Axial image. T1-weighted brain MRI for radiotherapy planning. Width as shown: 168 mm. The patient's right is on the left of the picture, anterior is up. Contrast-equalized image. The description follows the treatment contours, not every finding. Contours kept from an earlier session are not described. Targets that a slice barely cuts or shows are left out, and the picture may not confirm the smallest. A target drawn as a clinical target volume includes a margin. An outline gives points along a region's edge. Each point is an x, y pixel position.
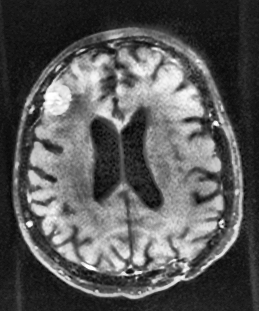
- There is a metastasis in the right frontal lobe, 25 x 17 mm, at outline 54,80 70,88 71,99 63,114 47,117 43,108 45,93.